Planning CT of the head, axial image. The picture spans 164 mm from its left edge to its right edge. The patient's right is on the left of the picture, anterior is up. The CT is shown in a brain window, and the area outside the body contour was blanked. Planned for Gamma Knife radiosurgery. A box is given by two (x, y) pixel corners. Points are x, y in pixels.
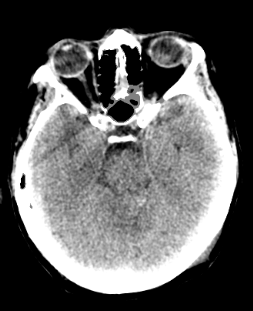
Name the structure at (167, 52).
The left eye.
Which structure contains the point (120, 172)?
The brainstem.
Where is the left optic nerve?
box (138, 112)-(144, 120)
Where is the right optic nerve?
box (99, 112)-(107, 119)